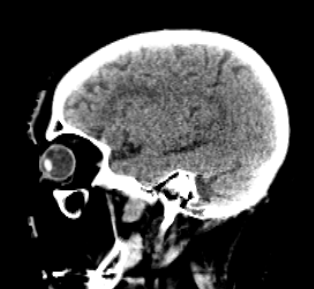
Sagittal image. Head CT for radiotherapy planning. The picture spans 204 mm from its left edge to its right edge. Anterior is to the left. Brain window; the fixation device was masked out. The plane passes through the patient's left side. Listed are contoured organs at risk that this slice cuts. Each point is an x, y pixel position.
{"left lens": "(48, 163)", "left eye": "(58, 162)"}